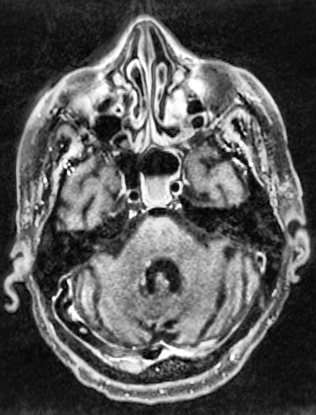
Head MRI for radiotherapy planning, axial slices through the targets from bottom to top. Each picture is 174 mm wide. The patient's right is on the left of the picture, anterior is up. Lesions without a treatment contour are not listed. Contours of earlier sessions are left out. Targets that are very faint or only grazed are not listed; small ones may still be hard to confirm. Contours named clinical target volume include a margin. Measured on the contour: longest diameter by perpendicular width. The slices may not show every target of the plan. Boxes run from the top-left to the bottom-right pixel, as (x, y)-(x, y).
A tumor in the right posterior fossa measures 8 x 4 mm; position: box (140, 269)-(145, 283); box (145, 259)-(151, 265).
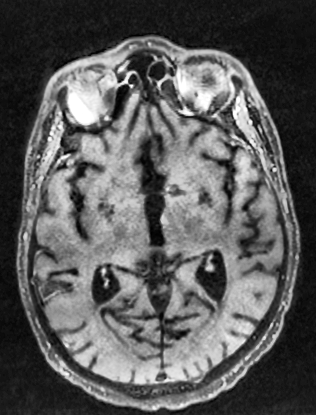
There is a tumor on the left, 6 x 4 mm.
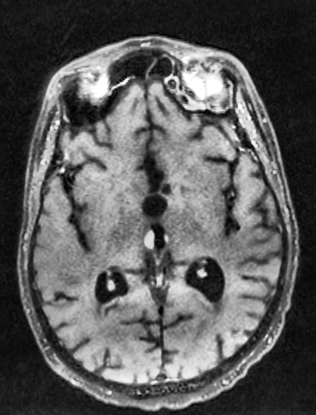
A tumor in or next to the ventricles, 11 x 7 mm: box (144, 229)-(155, 248). There is a tumor on the left, 5 mm, at box (165, 233)-(169, 242).
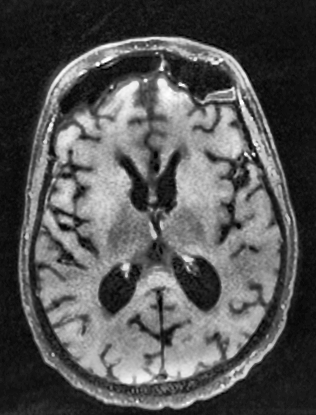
A tumor in or next to the ventricles measures 5 mm.
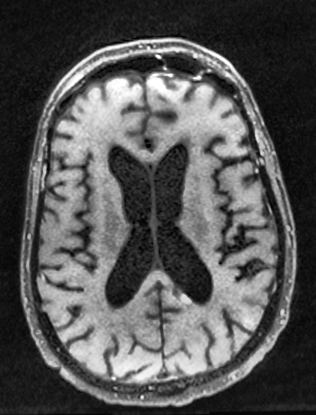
There is a tumor in the left parietal lobe, 7 x 6 mm, at box (181, 291)-(193, 302).
{"targets": "6, 0.66 mL in all", "largest": "tumor in or next to the ventricles, 0.35 mL"}